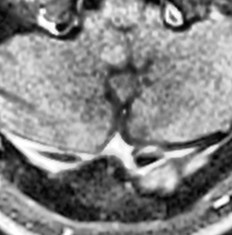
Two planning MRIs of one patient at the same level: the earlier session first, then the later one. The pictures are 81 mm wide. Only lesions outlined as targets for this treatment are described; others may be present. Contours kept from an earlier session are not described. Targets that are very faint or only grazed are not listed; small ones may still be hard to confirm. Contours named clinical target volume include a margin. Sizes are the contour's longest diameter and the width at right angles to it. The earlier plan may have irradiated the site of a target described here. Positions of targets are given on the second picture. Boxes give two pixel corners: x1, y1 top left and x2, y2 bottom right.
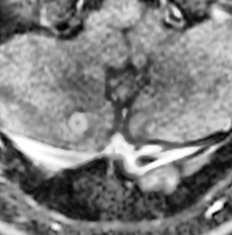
Findings: New target on the later scan: a metastasis in the right cerebellar hemisphere, 8 mm, position box x1=69 y1=113 x2=90 y2=134. The earlier plan had no target at this site.